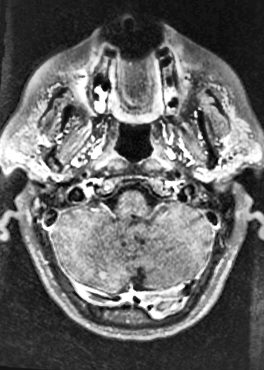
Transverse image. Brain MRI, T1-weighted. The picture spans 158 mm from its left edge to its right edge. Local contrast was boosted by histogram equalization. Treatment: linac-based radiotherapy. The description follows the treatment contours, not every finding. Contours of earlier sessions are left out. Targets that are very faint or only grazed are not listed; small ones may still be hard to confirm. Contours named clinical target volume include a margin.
In the right cerebellar hemisphere, a metastasis of 4 mm. A metastasis of 5 mm lies in the right cerebellar hemisphere.